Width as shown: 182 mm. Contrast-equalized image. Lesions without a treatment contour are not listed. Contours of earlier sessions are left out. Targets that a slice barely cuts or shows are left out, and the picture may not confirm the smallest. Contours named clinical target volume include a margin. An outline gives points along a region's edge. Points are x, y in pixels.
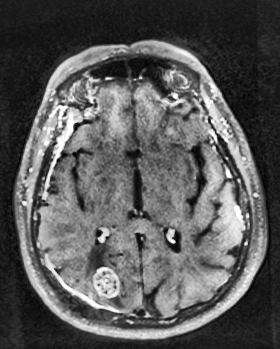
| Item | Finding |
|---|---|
| Study | Planning MRI of the brain, T1; axial slice |
| Target | metastasis in the right parieto-occipital region, 22 x 18 mm, outline 100,267 108,267 118,277 118,296 111,299 96,294 92,286 92,276 |